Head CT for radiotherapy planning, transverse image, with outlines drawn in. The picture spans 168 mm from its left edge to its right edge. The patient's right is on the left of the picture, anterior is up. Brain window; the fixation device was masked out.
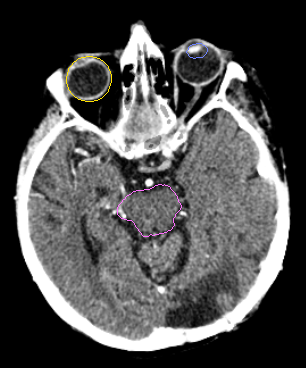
- Magenta: the brainstem.
- Yellow: the right eye.
- Blue: the left lens.